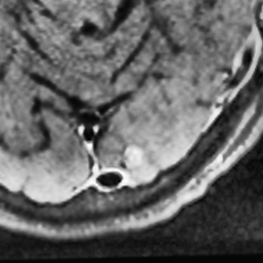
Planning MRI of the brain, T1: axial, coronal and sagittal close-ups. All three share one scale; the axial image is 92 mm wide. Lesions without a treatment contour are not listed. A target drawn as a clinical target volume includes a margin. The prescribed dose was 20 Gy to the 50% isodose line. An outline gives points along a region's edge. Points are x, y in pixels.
Axial: 7 mm across and 8 mm from front to back.
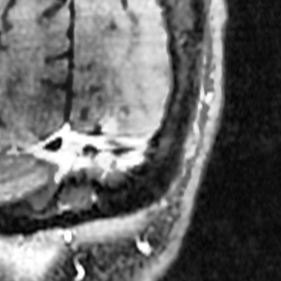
Coronal: 7 mm wide and 7 mm high.
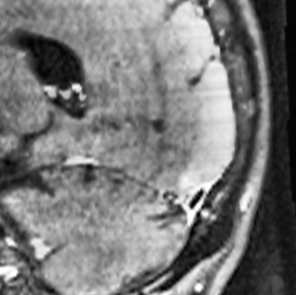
Sagittal: 8 mm from front to back and 7 mm high, outline (193, 167) (201, 171) (202, 180) (190, 188) (180, 188) (179, 173).
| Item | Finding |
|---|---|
| Target | metastasis on the left, 7 x 8 x 7 mm, 0.22 mL |